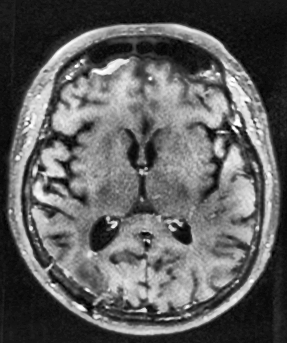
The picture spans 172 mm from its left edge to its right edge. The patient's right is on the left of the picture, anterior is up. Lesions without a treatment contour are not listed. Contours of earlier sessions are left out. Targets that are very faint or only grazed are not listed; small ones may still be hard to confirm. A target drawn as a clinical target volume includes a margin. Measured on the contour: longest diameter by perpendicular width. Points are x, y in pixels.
T1-weighted brain MRI for radiotherapy planning, transverse image. There is a metastasis in the right frontal lobe, 23 x 8 mm, at (111, 66).